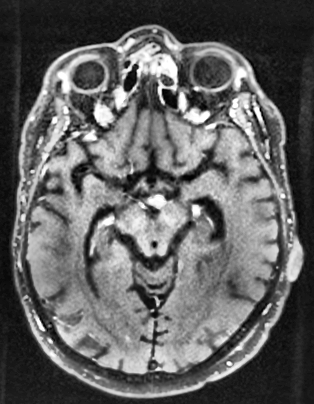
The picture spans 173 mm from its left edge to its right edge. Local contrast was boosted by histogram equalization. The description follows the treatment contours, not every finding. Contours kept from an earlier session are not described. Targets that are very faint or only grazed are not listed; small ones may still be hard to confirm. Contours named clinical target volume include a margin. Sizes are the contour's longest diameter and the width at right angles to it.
- Planning MRI of the brain, T1, transverse image.
- There is a tumor on the left, 11 x 8 mm.